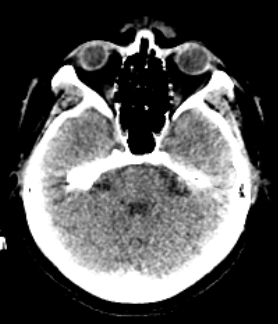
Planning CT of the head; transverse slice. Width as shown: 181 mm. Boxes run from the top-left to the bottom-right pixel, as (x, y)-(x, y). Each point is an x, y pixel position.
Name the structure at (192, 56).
The left eye.
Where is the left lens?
box (189, 46)-(202, 53)
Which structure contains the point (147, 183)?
The brainstem.
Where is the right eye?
box (74, 37)-(109, 67)